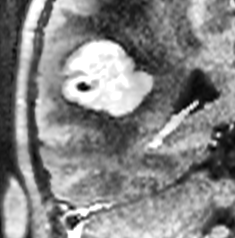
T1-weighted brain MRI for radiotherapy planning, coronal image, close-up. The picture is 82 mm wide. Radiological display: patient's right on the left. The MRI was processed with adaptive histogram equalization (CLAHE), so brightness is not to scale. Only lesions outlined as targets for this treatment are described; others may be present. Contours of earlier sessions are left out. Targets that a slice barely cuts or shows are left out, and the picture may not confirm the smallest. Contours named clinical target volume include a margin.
{"target": "metastasis on the right, 31 x 25 mm"}